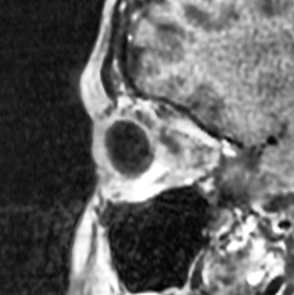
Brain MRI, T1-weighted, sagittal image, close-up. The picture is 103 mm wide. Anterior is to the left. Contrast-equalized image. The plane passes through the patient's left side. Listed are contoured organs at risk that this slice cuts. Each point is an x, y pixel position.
{"left eye": "(129, 150)"}